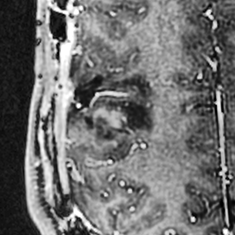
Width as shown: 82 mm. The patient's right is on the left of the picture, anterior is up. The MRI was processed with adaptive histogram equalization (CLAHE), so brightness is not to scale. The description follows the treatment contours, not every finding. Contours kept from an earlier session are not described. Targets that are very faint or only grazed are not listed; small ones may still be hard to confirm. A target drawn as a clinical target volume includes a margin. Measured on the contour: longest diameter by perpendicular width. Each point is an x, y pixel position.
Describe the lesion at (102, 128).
In the right frontoparietal region, a tumor of 20 x 16 mm.
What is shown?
T1-weighted MRI of the head; axial slice, close-up.